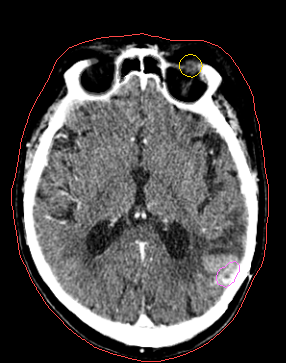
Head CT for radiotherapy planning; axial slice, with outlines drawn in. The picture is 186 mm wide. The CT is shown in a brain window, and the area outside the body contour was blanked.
- Magenta: the gross tumor volume (GTV) of a metastasis in the left parietal lobe.
- Red: the external contour of the head.
- Yellow: the left eye.